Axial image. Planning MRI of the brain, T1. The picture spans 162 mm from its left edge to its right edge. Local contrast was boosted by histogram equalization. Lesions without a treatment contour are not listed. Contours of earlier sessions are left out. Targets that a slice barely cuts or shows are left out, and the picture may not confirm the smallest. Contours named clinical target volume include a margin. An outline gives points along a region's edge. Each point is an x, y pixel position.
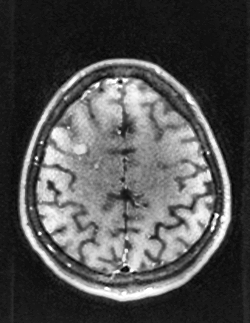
{"target": "metastasis in the right frontal lobe, 11 x 8 mm, outline 80,145 86,145 89,153 84,157 76,157 71,150"}